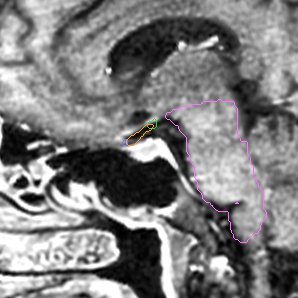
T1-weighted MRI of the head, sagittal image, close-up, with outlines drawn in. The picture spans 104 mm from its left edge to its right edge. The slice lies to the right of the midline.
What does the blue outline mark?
The right optic nerve.
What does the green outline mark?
The right optic tract.
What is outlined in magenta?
The brainstem.
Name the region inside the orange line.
The optic chiasm.